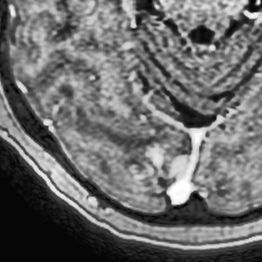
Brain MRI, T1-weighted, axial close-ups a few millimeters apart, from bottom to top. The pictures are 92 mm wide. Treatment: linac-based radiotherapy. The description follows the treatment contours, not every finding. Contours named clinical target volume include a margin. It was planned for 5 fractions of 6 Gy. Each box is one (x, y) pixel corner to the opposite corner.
Axial: 14 mm across and 14 mm from front to back, box (148, 146) to (189, 187).
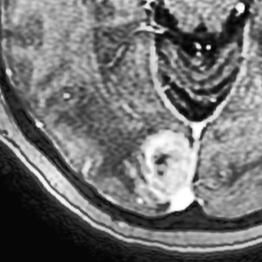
Axial: 25 mm across and 27 mm from front to back.
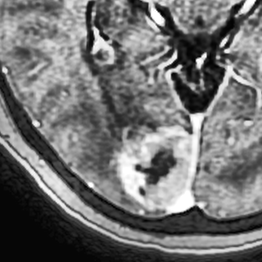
Axial: 29 mm across and 30 mm from front to back, box (115, 128) to (199, 213).
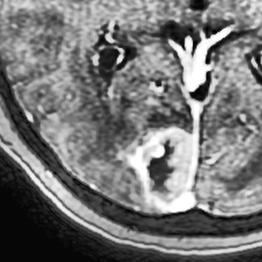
Axial: 29 mm across and 30 mm from front to back, box (117, 128) to (199, 213).
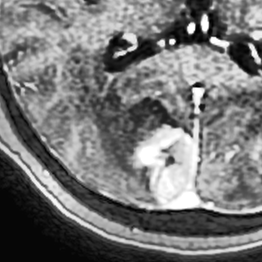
Axial: 24 mm across and 29 mm from front to back, box (132, 126) to (199, 209).
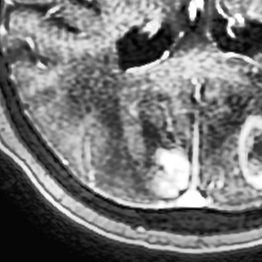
Axial: 14 mm across and 18 mm from front to back.
Target: a metastasis in the right parieto-occipital region, 29 x 31 x 37 mm (transverse, anteroposterior, craniocaudal), 14.4 mL.